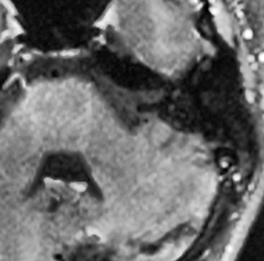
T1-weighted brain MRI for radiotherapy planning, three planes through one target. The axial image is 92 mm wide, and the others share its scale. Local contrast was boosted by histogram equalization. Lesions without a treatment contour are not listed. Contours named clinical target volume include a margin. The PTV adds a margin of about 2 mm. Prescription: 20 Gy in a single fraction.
Axial: 4 mm across and 4 mm from front to back.
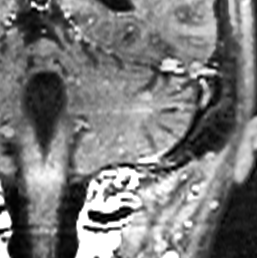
Coronal: 4 mm wide and 3 mm high.
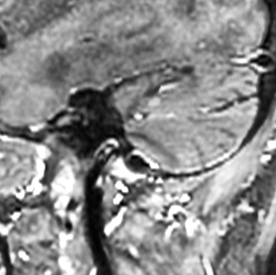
Sagittal: 4 mm from front to back and 3 mm high.
- Target: a metastasis in the left cerebellar hemisphere, 4 x 4 x 3 mm (transverse, anteroposterior, craniocaudal), 0.03 mL.